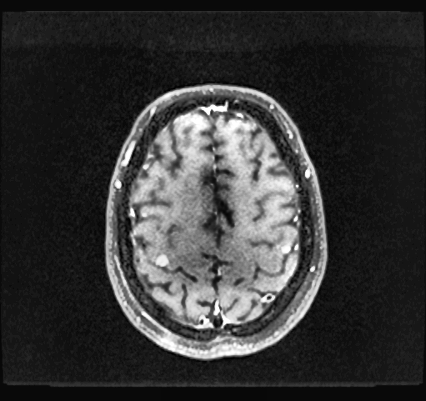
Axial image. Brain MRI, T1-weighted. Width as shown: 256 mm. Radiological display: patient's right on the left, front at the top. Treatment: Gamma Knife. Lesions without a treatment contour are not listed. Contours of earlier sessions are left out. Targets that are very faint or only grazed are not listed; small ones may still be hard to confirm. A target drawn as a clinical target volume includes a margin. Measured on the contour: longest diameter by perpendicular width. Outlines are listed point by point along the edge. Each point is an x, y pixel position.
A metastasis in the right frontal lobe, 7 mm: outline (162, 255) (165, 255) (168, 259) (168, 263) (165, 266) (157, 264) (157, 259). A metastasis in the left frontoparietal region measures 6 mm; position: outline (288, 245) (290, 246) (290, 251) (288, 253) (283, 253) (282, 247).